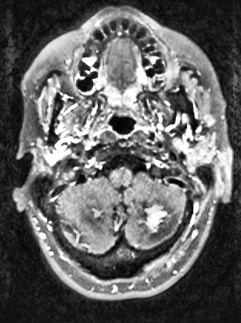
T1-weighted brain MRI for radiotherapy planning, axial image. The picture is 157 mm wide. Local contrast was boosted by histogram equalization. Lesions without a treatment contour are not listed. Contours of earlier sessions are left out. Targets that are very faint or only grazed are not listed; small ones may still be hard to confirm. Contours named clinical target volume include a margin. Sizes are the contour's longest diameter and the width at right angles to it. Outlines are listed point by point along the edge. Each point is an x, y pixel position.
A metastasis in the right cerebellar hemisphere, 7 x 6 mm: outline 94,207 101,209 100,217 95,217. A metastasis in the left cerebellar hemisphere, 18 x 14 mm: outline 157,202 168,208 169,213 156,231 147,225 147,208.